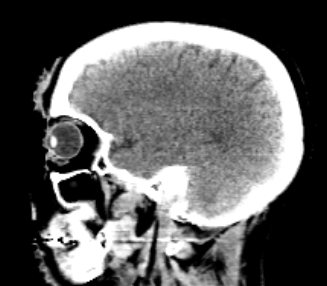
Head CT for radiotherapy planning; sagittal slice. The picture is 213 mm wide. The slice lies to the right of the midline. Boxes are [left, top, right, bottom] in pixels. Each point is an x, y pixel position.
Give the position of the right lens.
box [50, 135, 56, 148]
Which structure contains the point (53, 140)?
The right lens.
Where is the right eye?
box [45, 121, 85, 160]